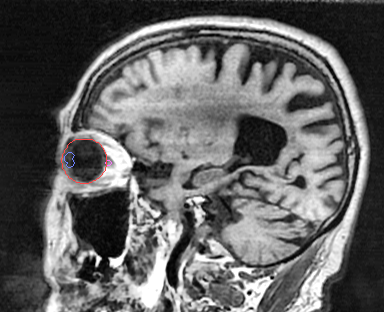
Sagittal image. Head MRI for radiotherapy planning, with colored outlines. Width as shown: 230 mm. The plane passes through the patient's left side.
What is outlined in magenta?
The left optic nerve.
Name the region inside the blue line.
The left lens.
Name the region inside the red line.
The left eye.